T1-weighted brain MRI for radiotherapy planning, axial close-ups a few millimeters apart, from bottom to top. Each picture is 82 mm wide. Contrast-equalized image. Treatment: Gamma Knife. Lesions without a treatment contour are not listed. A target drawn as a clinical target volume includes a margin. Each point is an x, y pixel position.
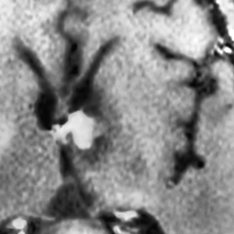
Axial: 13 mm across and 13 mm from front to back, (81, 125).
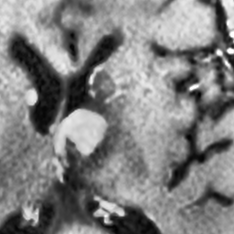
Axial: 18 mm across and 15 mm from front to back, (86, 129).
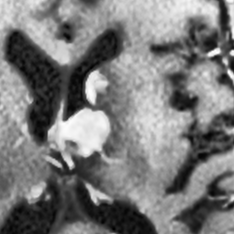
Axial: 17 mm across and 21 mm from front to back, (87, 127).
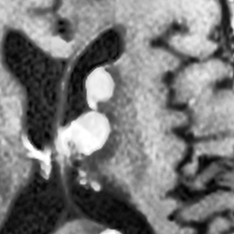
Axial: 18 mm across and 13 mm from front to back, (90, 133).
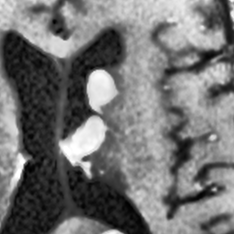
Axial: 14 mm across and 10 mm from front to back (largest piece).
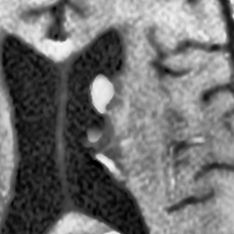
Axial: 6 mm across and 5 mm from front to back (largest piece), (91, 136); (109, 164).
Findings: Target: a tumor in or next to the ventricles, 25 x 23 x 18 mm (transverse, anteroposterior, craniocaudal), 2.4 mL.